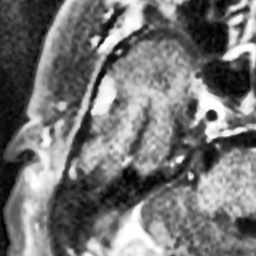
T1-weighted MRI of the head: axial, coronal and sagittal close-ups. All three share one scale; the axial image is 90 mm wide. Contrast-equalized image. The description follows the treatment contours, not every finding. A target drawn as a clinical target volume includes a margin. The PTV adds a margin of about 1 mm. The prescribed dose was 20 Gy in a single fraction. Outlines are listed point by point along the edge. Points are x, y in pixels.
Axial: 8 mm across and 14 mm from front to back, outline (108, 76) (113, 80) (115, 97) (107, 111) (94, 115) (91, 106) (97, 100) (99, 82).
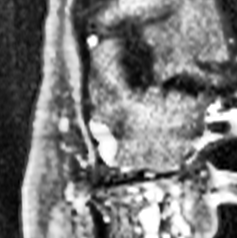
Coronal: 9 mm wide and 15 mm high.
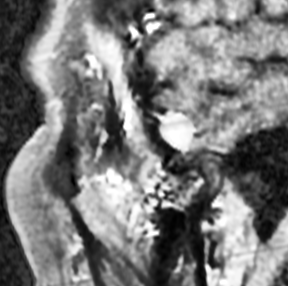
Sagittal: 12 mm from front to back and 13 mm high.
The metastasis in the right temporal lobe measures 10 mm from side to side, 14 mm from front to back and 15 mm in height, with a volume of 0.67 mL.